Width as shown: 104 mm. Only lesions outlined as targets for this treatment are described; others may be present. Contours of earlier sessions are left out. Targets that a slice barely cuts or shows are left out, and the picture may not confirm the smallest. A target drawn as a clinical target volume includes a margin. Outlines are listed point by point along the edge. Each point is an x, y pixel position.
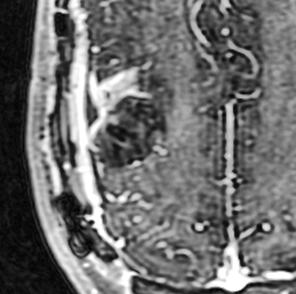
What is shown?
Transverse image, close-up. T1-weighted brain MRI for radiotherapy planning.
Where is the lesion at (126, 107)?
A tumor in the right frontoparietal region measures 41 x 36 mm.